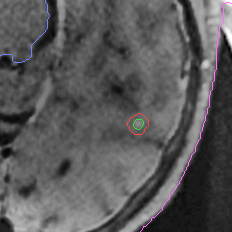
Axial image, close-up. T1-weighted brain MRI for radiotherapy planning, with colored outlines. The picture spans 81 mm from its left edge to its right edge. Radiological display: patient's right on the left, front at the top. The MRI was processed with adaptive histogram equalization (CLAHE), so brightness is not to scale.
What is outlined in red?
The planning target volume (PTV).
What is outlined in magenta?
The external contour of the head.
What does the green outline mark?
The gross tumor volume (GTV) of a metastasis in the left temporal lobe.
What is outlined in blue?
The brainstem.